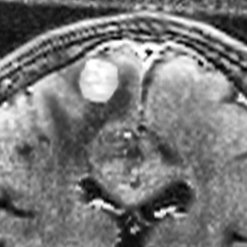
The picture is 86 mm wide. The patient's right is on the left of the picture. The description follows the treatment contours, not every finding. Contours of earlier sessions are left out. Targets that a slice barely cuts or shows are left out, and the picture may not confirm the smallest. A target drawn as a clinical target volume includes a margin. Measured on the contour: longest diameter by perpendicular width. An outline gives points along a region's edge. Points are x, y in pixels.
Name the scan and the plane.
Coronal image, close-up. Brain MRI, T1-weighted.
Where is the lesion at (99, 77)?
There is a metastasis in the right frontal lobe, 16 x 14 mm.